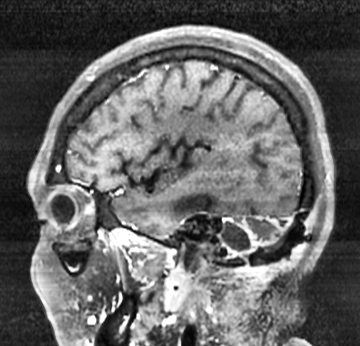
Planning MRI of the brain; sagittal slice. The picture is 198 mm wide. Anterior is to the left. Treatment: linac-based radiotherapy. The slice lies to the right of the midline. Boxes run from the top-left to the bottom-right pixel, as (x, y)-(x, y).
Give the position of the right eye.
box (43, 190)-(79, 227)